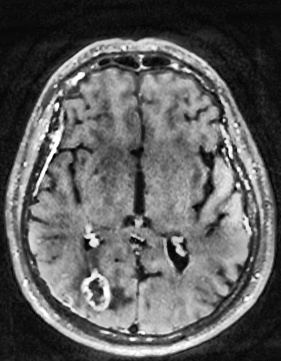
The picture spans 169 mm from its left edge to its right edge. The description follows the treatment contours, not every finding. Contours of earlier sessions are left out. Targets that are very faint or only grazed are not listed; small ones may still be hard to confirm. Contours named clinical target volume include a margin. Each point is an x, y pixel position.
- Axial image. T1-weighted brain MRI for radiotherapy planning.
- A metastasis in the right parieto-occipital region, 23 x 16 mm: (96, 289).